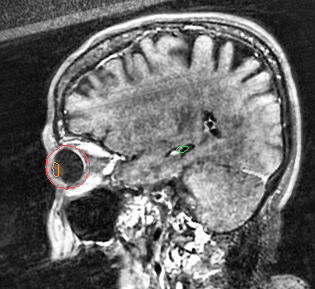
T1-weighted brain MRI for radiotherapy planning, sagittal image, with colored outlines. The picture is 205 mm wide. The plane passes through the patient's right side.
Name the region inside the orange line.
The right lens.
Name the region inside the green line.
The brainstem.
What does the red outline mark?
The right eye.